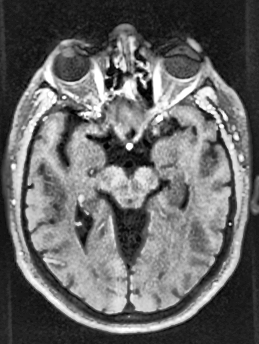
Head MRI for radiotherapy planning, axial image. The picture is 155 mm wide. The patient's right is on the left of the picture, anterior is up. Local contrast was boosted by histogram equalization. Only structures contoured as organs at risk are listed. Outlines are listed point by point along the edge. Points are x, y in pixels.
- The left eye is at outline 177,39 194,42 203,54 203,68 191,81 175,81 162,67 165,47.
- The brainstem is at outline 108,165 122,165 130,177 138,165 149,165 157,171 159,186 146,195 138,209 124,210 111,192 92,187 92,178.
- Left lens: outline 179,46 189,46 189,48 185,51 178,51.
- Position of the optic chiasm: outline 137,137 140,137 140,140 137,143 122,144 119,146 119,141 124,141 128,138.
- The left optic nerve is at outline 171,92 173,92 173,96 163,104 165,100 165,95 167,95.
- Position of the right lens: outline 72,47 78,50 77,54 66,55 63,53 64,50 70,49.
- Position of the right eye: outline 67,39 81,41 92,52 92,69 82,81 61,81 50,67 51,53.